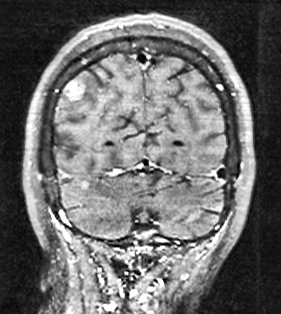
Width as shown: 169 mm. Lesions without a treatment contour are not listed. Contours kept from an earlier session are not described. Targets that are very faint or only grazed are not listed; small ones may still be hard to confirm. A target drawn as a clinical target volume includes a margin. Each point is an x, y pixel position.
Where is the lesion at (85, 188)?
In the right cerebellar hemisphere, a metastasis of 7 x 6 mm.
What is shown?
Planning MRI of the brain, T1; coronal slice.
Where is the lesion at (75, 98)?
A metastasis in the right parietal lobe measures 14 x 13 mm.
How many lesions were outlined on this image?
Two.